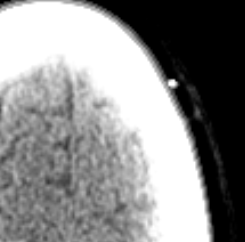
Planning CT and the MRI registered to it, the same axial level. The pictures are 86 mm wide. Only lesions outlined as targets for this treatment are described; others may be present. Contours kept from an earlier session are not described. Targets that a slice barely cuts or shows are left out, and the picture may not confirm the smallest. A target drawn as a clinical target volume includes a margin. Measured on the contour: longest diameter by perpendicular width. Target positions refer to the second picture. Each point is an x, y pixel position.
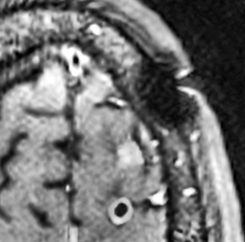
- A metastasis in the left parietal lobe, 10 x 8 mm: (121, 210).
- A metastasis in the left frontal lobe, 13 x 8 mm: (131, 154).